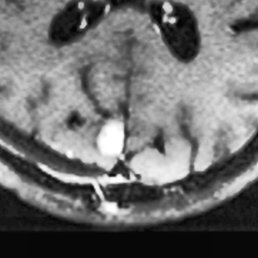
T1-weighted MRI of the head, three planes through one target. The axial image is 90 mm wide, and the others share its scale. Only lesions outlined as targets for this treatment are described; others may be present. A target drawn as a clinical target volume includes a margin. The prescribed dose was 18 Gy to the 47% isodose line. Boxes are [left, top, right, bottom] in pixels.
Axial: 9 mm across and 12 mm from front to back.
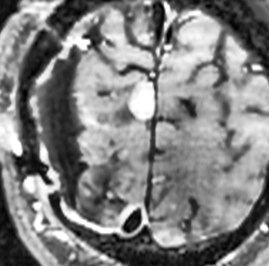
Coronal: 8 mm wide and 13 mm high.
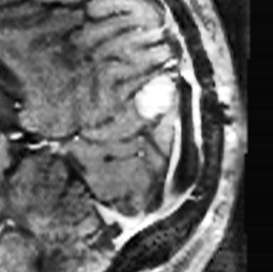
Sagittal: 13 mm from front to back and 15 mm high, box [137, 76, 175, 119].
Findings: The metastasis in the right parieto-occipital region measures 9 mm from side to side, 14 mm from front to back and 15 mm in height, with a volume of 0.85 mL.